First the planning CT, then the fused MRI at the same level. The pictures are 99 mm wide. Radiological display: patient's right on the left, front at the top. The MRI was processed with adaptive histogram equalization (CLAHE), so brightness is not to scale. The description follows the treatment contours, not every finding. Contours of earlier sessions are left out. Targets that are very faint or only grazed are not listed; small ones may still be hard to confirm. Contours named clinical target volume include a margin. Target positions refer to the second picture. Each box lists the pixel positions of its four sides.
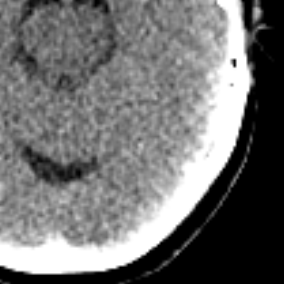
The brainstem is at box left=23, top=2, right=111, bottom=86.
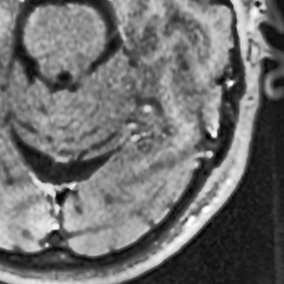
- A metastasis on the left, 2 mm: box left=146, top=103, right=152, bottom=108.